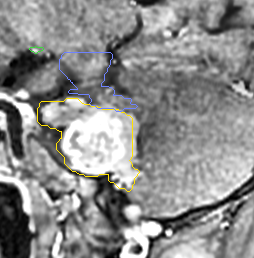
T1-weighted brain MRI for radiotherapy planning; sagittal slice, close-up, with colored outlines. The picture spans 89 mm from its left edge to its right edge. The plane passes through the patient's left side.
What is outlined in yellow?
The gross tumor volume (GTV) of a tumor on the left.
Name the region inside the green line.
The optic chiasm.
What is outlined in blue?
The brainstem.